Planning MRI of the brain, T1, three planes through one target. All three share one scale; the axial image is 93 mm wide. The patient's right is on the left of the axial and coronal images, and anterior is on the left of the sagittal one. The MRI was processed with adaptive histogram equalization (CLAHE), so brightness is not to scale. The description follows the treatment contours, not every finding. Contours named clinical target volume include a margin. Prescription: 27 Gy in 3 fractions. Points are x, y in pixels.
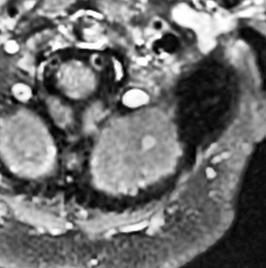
Axial: 6 mm across and 6 mm from front to back, (148, 145).
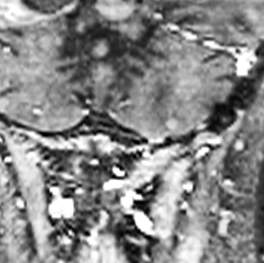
Coronal: 5 mm wide and 6 mm high, (171, 121).
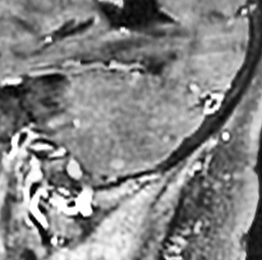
Sagittal: 5 mm from front to back and 6 mm high, (120, 162).
{"target": "metastasis in the left cerebellar hemisphere, 6 x 6 x 6 mm, 0.07 mL"}